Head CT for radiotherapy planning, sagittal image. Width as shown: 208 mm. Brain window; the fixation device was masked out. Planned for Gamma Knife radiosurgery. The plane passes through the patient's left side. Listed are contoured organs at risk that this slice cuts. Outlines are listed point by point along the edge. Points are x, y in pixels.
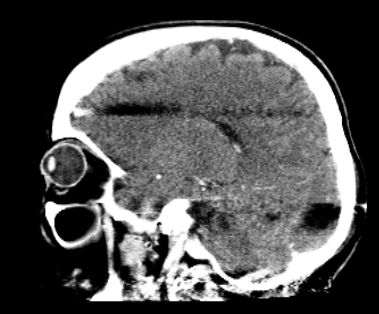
The left eye is at outline 56,146 76,147 87,159 87,179 75,192 55,192 42,180 42,158. Position of the left lens: outline 54,159 58,159 57,167 53,174 49,176 49,167.